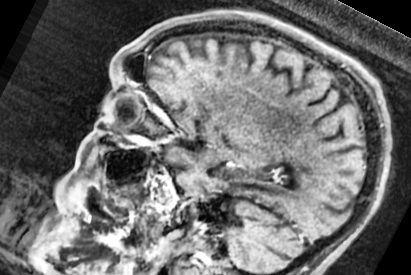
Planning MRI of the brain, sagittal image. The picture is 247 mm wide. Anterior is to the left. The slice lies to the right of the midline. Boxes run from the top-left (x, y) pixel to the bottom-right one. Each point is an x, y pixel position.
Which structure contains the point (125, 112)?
The right eye.
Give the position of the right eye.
box (106, 93) to (144, 131)
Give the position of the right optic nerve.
box (143, 119) to (163, 136)